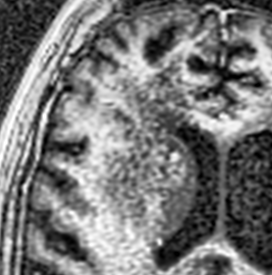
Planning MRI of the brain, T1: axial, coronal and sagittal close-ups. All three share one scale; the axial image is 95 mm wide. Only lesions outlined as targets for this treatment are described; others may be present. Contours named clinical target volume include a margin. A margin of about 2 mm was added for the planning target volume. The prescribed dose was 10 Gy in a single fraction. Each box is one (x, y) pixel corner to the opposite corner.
Axial: 38 mm across and 69 mm from front to back, box (92, 46) to (200, 243).
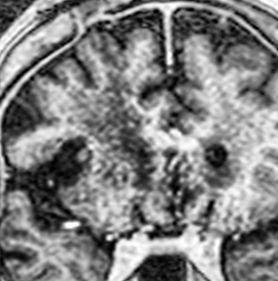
Coronal: 35 mm wide and 48 mm high.
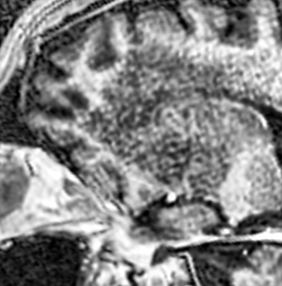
Sagittal: 69 mm from front to back and 48 mm high.
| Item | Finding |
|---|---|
| Target | clinical target volume on the right, 41 x 74 x 48 mm, 59.1 mL |
| Nearby organ at risk | right optic nerve, 8 mm away |